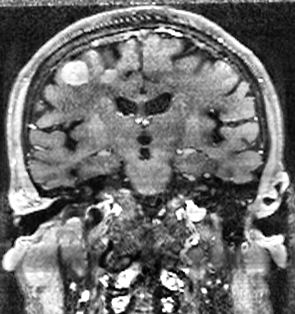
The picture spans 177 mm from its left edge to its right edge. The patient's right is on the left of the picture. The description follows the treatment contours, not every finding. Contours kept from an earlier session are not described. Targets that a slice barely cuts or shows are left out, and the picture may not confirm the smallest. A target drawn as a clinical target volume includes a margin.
Coronal image. Planning MRI of the brain, T1. There is a metastasis in the right frontal lobe, 17 x 16 mm. There is a metastasis in the right frontal lobe, 11 x 7 mm.